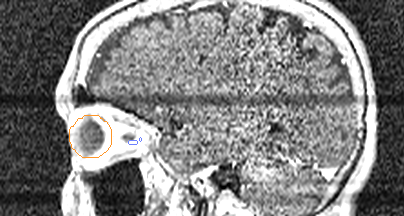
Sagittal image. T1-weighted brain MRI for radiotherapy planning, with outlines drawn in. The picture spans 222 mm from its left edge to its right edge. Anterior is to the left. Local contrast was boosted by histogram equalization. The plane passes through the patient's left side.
- Blue: the left optic nerve.
- Orange: the left eye.